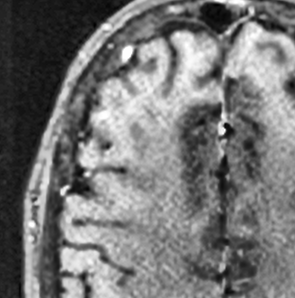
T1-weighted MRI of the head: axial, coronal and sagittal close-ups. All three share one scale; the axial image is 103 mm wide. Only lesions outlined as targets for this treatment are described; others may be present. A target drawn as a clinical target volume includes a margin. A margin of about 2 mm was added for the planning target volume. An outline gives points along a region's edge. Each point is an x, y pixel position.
Axial: 4 mm across and 4 mm from front to back, outline 102,112 106,112 110,119 107,123 99,124 98,116.
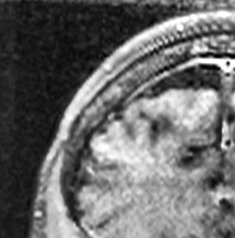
Coronal: 4 mm wide and 2 mm high, outline 99,142 109,142 110,146 109,148 99,148.
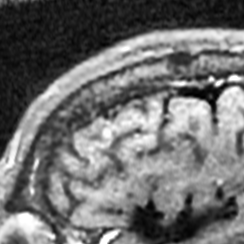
Sagittal: 4 mm from front to back and 2 mm high, outline 107,128 115,128 115,133 105,134 104,131.
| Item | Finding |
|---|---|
| Target | metastasis in the right frontal lobe, 4 x 4 x 2 mm, 0.02 mL |